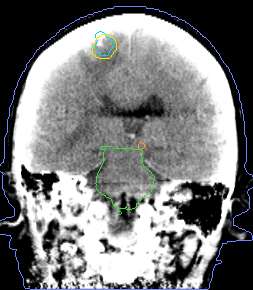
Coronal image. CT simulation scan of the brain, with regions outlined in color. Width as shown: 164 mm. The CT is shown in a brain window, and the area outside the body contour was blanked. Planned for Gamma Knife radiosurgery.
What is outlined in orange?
The gross tumor volume (GTV) of a metastasis on the left.
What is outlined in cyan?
The gross tumor volume (GTV) of a metastasis in the right frontal lobe.
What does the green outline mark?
The brainstem.
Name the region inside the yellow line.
The prescription isodose surface of an earlier Gamma Knife session (18 Gy, 50% line).
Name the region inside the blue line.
The external contour of the head.